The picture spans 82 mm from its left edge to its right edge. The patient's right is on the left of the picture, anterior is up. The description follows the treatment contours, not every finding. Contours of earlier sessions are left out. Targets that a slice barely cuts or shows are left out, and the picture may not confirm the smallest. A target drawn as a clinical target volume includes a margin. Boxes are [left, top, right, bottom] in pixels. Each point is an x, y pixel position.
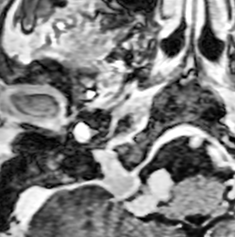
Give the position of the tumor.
There is a tumor on the right, 35 x 26 mm, at box [78, 136, 173, 220]; box [97, 64, 131, 107].
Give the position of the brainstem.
box [160, 175, 232, 220]
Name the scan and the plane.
T1-weighted MRI of the head; transverse slice, close-up.